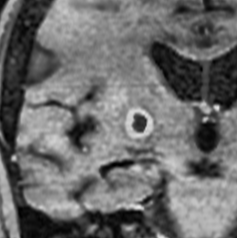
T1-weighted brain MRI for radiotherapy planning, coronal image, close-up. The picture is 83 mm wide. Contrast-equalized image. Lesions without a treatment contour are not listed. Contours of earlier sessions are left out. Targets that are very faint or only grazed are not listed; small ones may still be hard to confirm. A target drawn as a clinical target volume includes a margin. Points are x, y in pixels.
{"target": "metastasis in the right thalamus, 12 mm, (139, 124)"}